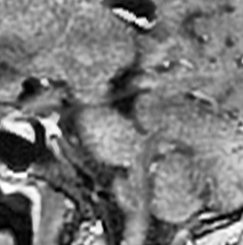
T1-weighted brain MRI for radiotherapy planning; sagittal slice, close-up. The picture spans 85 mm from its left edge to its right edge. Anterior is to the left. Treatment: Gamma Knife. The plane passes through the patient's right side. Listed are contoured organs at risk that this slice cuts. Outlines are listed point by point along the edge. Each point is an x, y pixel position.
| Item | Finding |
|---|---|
| Right optic tract | outline (49, 74) (58, 74) (60, 78) (48, 81) |